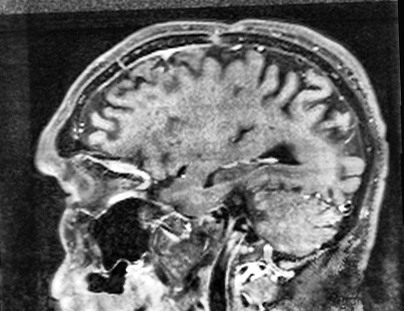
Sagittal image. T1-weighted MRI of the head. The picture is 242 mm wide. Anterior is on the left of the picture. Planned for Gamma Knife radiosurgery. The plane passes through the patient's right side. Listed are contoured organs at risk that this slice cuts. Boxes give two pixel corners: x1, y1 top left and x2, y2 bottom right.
- Position of the right eye: box x1=61 y1=162 x2=108 y2=209.
- The right optic nerve is at box x1=125 y1=179 x2=139 y2=182.